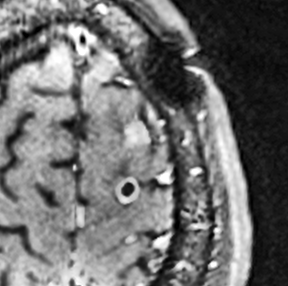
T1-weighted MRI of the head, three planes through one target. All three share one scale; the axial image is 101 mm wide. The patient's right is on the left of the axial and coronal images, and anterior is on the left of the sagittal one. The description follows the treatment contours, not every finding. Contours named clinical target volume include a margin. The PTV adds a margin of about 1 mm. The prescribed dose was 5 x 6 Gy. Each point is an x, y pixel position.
Axial: 11 mm across and 11 mm from front to back.
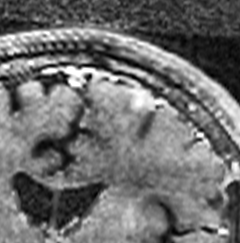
Coronal: 9 mm wide and 8 mm high, (145, 103).
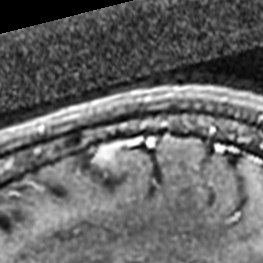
Sagittal: 11 mm from front to back and 10 mm high, (107, 158).
The metastasis in the left frontal lobe measures 11 mm from side to side, 12 mm from front to back and 10 mm in height, with a volume of 0.36 mL.